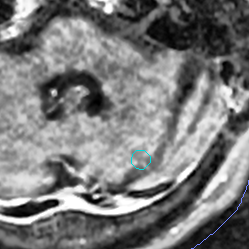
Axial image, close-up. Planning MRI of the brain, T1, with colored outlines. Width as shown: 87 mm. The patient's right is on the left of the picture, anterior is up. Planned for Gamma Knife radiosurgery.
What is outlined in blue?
The external contour of the head.
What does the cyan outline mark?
The prescription isodose surface of an earlier Gamma Knife session (20 Gy, 50% line).